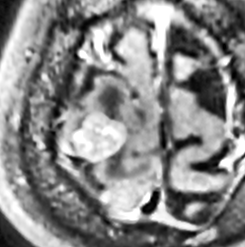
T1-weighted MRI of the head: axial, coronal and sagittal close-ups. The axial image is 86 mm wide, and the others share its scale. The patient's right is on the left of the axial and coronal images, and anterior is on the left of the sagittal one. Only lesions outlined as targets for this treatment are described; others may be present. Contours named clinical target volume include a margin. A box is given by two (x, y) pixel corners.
Axial: 18 mm across and 16 mm from front to back, box (73, 114)-(125, 160).
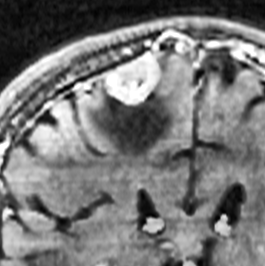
Coronal: 18 mm wide and 18 mm high, box (107, 55)-(159, 105).
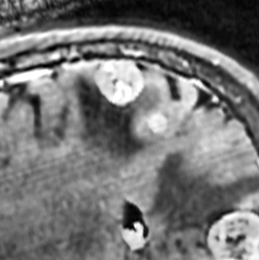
Sagittal: 17 mm from front to back and 16 mm high.
- Target: a metastasis in the right frontal lobe, 19 x 17 x 18 mm (transverse, anteroposterior, craniocaudal), 2.2 mL.